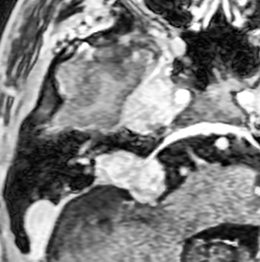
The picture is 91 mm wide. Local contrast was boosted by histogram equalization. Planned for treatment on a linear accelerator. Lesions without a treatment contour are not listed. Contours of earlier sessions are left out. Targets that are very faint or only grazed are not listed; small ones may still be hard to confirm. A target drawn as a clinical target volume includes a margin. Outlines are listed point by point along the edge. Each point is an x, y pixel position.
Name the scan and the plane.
T1-weighted brain MRI for radiotherapy planning; axial slice, close-up.
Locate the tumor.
A tumor on the right measures 36 x 22 mm; position: outline (165, 148) (164, 158) (175, 167) (186, 169) (197, 184) (184, 205) (163, 209) (139, 207) (121, 187) (97, 183) (95, 179) (97, 160) (101, 156) (122, 150) (132, 156) (148, 158); outline (165, 58) (179, 103) (172, 133) (121, 132) (117, 121) (126, 100).